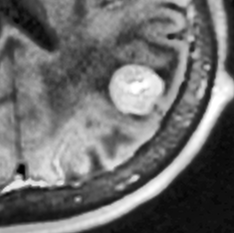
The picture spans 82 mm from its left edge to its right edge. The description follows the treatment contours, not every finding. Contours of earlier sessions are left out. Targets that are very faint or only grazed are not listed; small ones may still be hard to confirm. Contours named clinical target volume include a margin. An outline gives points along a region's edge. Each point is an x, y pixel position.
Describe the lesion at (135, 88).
There is a metastasis in the left parietal lobe, 19 x 17 mm.
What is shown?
T1-weighted MRI of the head, transverse image, close-up.